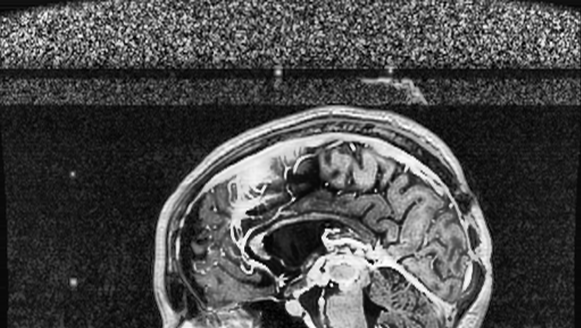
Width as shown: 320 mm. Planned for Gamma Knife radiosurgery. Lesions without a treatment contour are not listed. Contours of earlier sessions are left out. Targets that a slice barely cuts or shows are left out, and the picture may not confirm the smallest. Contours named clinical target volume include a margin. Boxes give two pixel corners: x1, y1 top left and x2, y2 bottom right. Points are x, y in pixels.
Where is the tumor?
A tumor, 39 x 26 mm: box x1=306 y1=247 x2=370 y2=291.
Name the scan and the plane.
T1-weighted brain MRI for radiotherapy planning; sagittal slice.